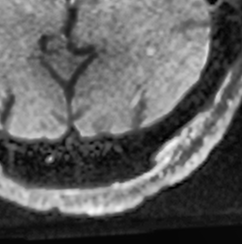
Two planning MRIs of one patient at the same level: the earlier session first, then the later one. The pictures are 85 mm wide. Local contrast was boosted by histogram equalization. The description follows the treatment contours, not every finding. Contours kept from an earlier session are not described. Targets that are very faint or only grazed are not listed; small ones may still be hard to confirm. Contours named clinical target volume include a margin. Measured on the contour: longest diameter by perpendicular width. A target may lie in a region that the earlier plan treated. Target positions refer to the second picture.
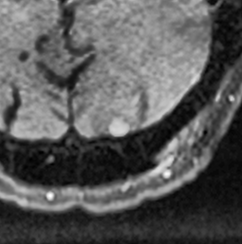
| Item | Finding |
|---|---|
| Target 1 | metastasis in the left cerebellar hemisphere, 7 x 6 mm, not a target earlier |